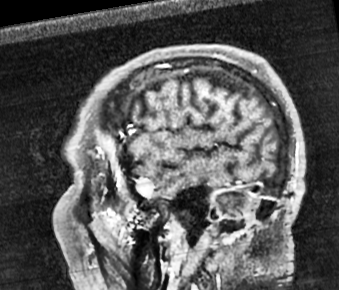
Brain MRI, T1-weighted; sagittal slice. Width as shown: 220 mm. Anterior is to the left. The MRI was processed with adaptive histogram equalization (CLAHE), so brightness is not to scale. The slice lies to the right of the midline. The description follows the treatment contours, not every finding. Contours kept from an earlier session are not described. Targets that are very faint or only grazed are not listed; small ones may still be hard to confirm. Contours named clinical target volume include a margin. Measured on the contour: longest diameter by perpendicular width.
- A metastasis in the right temporal lobe measures 14 x 12 mm.